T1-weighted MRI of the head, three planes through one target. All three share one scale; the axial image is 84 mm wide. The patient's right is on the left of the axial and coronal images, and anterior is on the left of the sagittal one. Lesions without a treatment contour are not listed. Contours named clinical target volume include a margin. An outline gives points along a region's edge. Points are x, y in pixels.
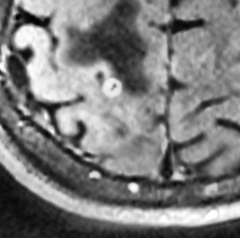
Axial: 6 mm across and 6 mm from front to back, outline 107,79 117,79 122,92 109,97 104,92.
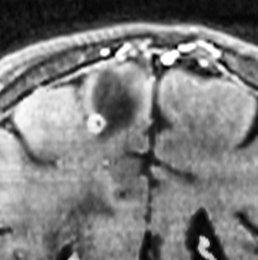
Coronal: 6 mm wide and 5 mm high, outline 91,115 101,115 106,120 101,131 88,128.
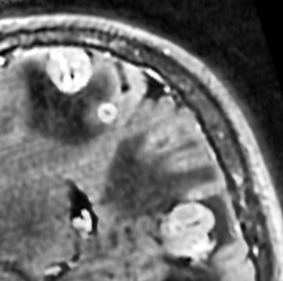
Sagittal: 6 mm from front to back and 6 mm high, outline 104,104 113,104 116,107 115,116 109,120 101,119 99,115 99,108.
- The metastasis in the right frontoparietal region measures 6 mm from side to side, 6 mm from front to back and 6 mm in height, with a volume of 0.10 mL.